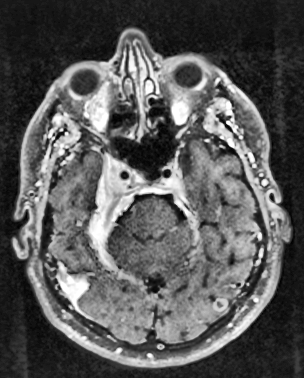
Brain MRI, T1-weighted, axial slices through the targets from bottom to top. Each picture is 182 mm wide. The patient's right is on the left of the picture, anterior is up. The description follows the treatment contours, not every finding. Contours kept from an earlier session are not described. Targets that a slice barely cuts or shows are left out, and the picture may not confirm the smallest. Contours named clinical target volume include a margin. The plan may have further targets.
A metastasis of 10 x 9 mm lies on the left.
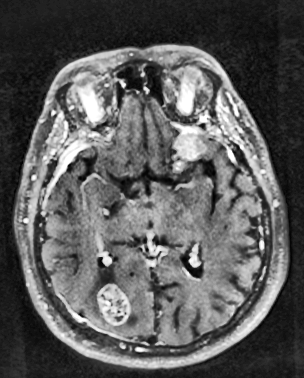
In the right parieto-occipital region, a metastasis of 26 x 19 mm.
The plan has two targets with a total volume of 5.5 mL. The largest is the metastasis in the right parieto-occipital region, 5.3 mL.